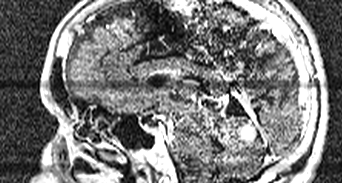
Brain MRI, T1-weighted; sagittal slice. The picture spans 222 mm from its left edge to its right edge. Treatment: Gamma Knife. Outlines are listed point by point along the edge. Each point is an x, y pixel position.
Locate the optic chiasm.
outline (152, 110) (159, 110) (159, 112) (153, 115) (146, 115) (147, 112) (151, 112)